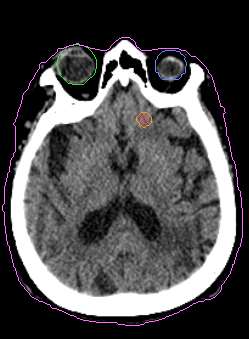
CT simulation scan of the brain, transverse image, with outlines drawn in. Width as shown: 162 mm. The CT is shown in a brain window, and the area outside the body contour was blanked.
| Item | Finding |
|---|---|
| Red | the gross tumor volume (GTV) of a metastasis in the left frontal lobe |
| Orange | the planning target volume (PTV) |
| Green | the right eye |
| Magenta | the external contour of the head |
| Blue | the left eye |